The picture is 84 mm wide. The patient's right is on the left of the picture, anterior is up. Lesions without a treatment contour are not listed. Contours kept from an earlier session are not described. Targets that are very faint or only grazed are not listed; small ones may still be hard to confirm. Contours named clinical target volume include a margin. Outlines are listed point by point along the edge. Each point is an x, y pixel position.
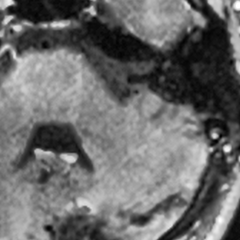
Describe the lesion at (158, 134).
There is a metastasis in the left cerebellar hemisphere, 5 mm.
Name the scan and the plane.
T1-weighted brain MRI for radiotherapy planning; axial slice, close-up.